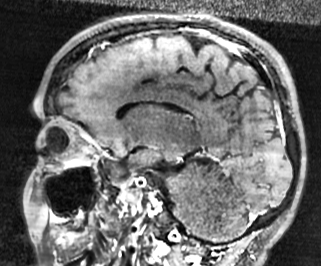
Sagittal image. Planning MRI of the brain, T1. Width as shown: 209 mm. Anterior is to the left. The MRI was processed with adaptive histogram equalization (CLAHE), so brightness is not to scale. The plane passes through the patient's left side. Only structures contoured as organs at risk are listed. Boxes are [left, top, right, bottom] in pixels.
Findings: Position of the left optic nerve: box [85, 145, 96, 153]. Left eye: box [37, 126, 71, 160].